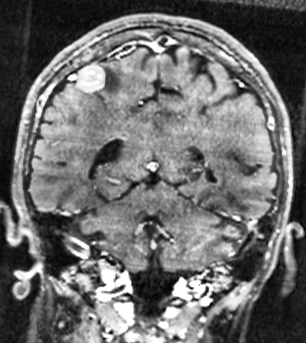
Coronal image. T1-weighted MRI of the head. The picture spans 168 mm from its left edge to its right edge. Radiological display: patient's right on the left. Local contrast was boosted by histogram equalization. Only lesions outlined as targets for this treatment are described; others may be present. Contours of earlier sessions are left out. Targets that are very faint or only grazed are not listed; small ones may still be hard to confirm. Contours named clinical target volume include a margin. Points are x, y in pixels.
- A metastasis in the right parietal lobe, 18 x 15 mm: (92, 77).